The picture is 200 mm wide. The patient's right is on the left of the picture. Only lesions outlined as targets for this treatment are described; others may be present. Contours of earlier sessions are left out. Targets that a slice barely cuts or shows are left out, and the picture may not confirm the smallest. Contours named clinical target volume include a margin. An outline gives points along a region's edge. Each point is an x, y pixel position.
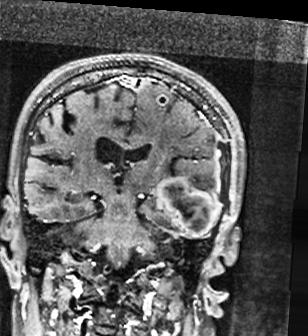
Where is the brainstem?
outline (101, 189) (147, 192) (138, 202) (135, 211) (147, 230) (140, 246) (129, 249) (130, 261) (125, 269) (109, 264) (110, 248) (101, 243) (96, 232) (96, 224) (103, 217) (103, 199) (95, 191)
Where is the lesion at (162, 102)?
A metastasis in the left parietal lobe measures 9 mm.
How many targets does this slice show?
Two.
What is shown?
Brain MRI, T1-weighted, coronal image.